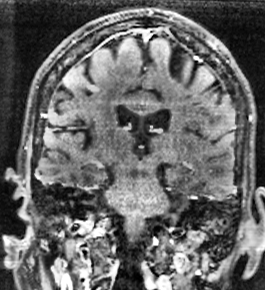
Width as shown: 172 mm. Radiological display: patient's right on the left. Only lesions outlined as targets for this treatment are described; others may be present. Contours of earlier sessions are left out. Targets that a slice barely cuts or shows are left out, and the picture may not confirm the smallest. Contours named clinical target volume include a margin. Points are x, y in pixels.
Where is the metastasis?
There is a metastasis in the right precentral gyrus, 8 x 4 mm, at (93, 88).
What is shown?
Coronal image. Planning MRI of the brain, T1.